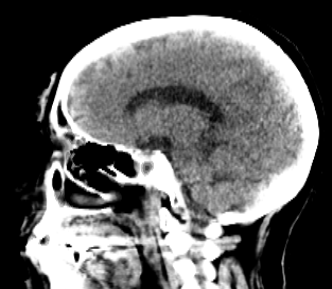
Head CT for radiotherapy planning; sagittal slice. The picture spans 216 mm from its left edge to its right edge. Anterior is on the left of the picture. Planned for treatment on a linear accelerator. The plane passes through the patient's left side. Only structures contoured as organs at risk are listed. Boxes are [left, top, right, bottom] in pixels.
Position of the left optic nerve: box [124, 147, 132, 154]. Position of the brainstem: box [170, 140, 211, 201].